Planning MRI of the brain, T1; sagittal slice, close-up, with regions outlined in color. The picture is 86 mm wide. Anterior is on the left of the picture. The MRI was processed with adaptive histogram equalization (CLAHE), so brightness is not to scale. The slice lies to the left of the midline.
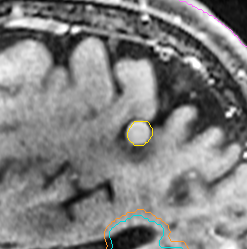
- Yellow: the gross tumor volume (GTV) of a metastasis in the left parietal lobe.
- Cyan: the clinical target volume (CTV) from an earlier plan.
- Orange: the planning target volume (PTV) from an earlier plan.
- Magenta: the external contour of the head.